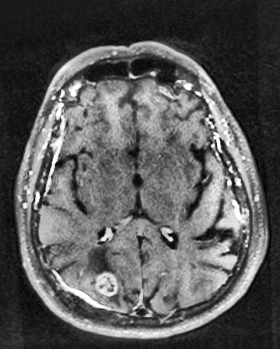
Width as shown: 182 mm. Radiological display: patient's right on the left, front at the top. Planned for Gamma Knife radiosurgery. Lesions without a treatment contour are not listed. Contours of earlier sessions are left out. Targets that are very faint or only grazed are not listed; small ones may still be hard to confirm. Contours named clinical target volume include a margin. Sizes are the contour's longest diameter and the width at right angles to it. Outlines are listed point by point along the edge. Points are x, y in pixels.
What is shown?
Axial image. T1-weighted brain MRI for radiotherapy planning.
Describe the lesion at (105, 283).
A metastasis in the right parieto-occipital region measures 17 x 15 mm.